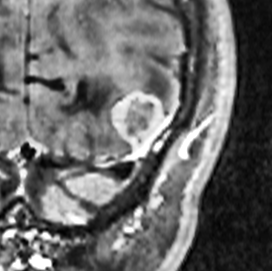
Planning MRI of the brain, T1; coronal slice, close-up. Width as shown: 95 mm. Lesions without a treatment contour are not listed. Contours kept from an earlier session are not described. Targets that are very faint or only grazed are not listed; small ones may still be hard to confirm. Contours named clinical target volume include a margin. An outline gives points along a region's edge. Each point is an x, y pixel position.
Findings: There is a metastasis on the left, 20 x 19 mm, at outline 130,94 156,98 169,122 144,147 130,147 110,121 112,107.
Impression: Metastasis on the left.